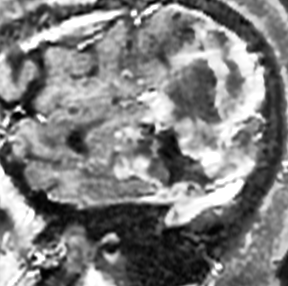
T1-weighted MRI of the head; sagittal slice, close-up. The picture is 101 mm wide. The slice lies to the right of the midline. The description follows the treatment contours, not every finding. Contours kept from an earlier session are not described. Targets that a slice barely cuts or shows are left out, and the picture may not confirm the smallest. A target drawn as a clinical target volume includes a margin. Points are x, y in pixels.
A surgical cavity in the right temporal region, 69 x 48 mm: (184, 139).